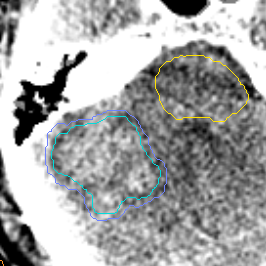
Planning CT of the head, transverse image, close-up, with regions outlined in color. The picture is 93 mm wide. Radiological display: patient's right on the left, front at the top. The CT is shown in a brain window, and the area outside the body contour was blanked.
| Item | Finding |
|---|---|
| Cyan | the clinical target volume in the right posterior fossa |
| Blue | the planning target volume (PTV) |
| Yellow | the brainstem |
| Orange | the external contour of the head |